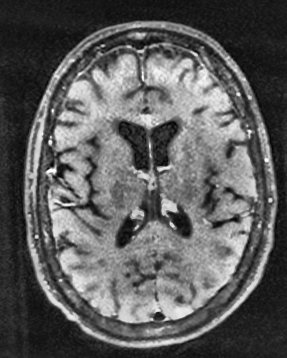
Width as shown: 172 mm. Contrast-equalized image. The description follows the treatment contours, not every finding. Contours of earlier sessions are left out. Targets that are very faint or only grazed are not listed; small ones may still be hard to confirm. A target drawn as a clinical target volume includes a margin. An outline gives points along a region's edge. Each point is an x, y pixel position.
Brain MRI, T1-weighted; axial slice. A metastasis in the left occipital lobe, 13 x 7 mm: outline (186, 307) (189, 307) (192, 312) (188, 316) (178, 320) (173, 320) (171, 318) (173, 310) (176, 308).